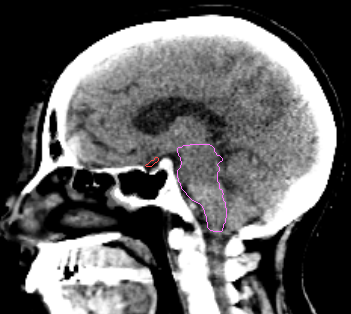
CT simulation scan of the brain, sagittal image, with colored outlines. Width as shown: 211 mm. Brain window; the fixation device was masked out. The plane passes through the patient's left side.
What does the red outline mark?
The optic chiasm.
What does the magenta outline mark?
The brainstem.